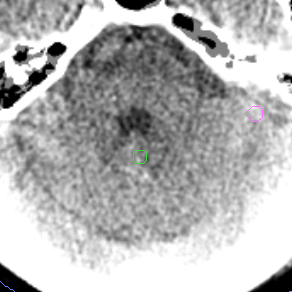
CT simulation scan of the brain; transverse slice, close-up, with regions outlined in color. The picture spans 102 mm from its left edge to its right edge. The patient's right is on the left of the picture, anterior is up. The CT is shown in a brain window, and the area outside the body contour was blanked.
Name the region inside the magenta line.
The prescription isodose surface of an earlier Gamma Knife session (18 Gy, 70% line).
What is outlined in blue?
The external contour of the head.
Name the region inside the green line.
The gross tumor volume (GTV) of a metastasis in the cerebellum.